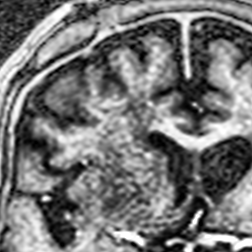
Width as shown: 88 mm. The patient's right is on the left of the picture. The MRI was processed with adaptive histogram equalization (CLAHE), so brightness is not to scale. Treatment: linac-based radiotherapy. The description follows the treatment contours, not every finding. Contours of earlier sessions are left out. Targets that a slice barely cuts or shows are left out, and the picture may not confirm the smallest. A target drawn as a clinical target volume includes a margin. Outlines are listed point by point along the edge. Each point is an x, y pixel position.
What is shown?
T1-weighted brain MRI for radiotherapy planning; coronal slice, close-up.
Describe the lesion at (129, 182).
A clinical target volume on the right measures 52 x 41 mm.